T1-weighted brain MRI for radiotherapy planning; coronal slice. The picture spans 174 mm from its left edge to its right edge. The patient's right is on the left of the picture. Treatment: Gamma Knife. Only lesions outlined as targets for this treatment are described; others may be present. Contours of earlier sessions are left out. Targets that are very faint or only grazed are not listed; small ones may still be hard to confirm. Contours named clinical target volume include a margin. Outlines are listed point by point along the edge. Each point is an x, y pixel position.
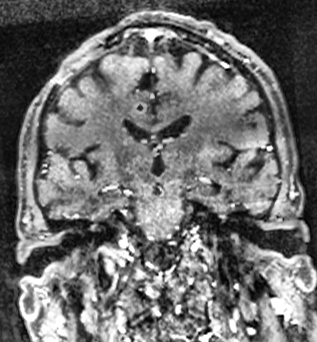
Findings: A metastasis on the right, 9 x 7 mm: outline 135,101 145,101 147,104 146,110 144,112 132,111 132,104. Brainstem: outline 167,172 189,172 196,177 190,178 182,187 185,203 173,234 161,240 152,240 144,234 137,222 134,211 137,199 135,193 118,180 127,174.
Impression: Metastasis on the right.